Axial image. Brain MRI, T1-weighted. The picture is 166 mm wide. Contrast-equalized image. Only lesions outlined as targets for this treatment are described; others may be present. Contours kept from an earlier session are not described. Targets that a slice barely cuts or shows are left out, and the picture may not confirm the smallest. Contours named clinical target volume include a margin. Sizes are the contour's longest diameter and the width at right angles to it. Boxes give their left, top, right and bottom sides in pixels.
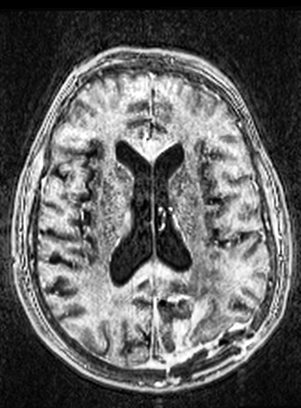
Findings: A clinical target volume around a surgical cavity in the left parieto-occipital region measures 44 x 36 mm; position: box left=152, top=294, right=206, bottom=368.
Impression: Clinical target volume around a surgical cavity in the left parieto-occipital region.